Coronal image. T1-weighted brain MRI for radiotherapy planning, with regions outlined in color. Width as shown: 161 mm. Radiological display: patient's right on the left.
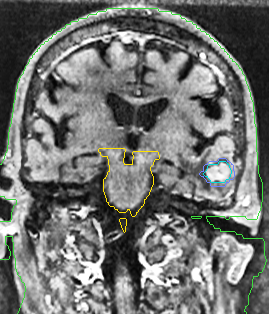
- Cyan: the gross tumor volume (GTV) of a metastasis in the left temporal lobe.
- Blue: the planning target volume (PTV).
- Yellow: the brainstem.
- Green: the external contour of the head.